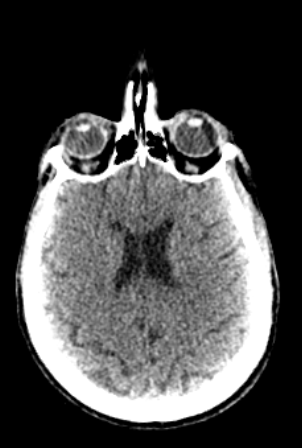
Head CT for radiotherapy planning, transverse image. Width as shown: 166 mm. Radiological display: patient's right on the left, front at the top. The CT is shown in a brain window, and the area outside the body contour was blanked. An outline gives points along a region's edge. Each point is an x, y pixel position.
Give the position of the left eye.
outline 195,112 208,116 218,128 217,145 202,158 183,154 173,141 178,122
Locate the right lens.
outline 81,125 92,125 94,129 90,132 82,132 79,130
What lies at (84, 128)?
The right lens.
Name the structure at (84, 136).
The right eye.